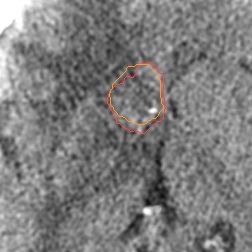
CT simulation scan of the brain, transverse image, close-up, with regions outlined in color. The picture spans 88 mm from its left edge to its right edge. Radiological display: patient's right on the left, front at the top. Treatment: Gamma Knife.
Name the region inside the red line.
The gross tumor volume (GTV) of a metastasis in or next to the ventricles.
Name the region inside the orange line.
The contour of a metastasis in the corpus callosum, treated in an earlier session.